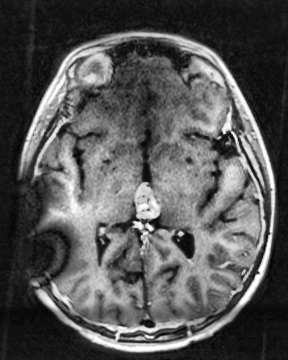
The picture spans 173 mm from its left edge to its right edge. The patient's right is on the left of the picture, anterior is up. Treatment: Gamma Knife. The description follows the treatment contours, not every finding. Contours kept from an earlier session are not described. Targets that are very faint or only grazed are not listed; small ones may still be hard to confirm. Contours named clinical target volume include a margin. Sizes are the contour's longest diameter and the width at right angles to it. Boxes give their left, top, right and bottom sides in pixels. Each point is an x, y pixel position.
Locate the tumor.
A tumor in or next to the ventricles, 25 x 15 mm: box left=135, top=182, right=161, bottom=224.
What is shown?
Transverse image. Head MRI for radiotherapy planning.